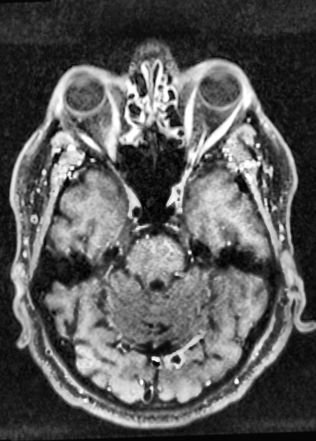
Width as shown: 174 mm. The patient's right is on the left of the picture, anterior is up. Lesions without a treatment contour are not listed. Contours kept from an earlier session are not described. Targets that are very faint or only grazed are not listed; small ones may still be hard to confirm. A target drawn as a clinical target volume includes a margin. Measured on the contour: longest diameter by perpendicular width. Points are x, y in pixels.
{"study": "T1-weighted brain MRI for radiotherapy planning, transverse image", "target": "metastasis on the left, 15 x 11 mm, (176, 360)", "right eye": "(92, 91)", "brainstem": "(150, 259)", "left eye": "(213, 82)"}